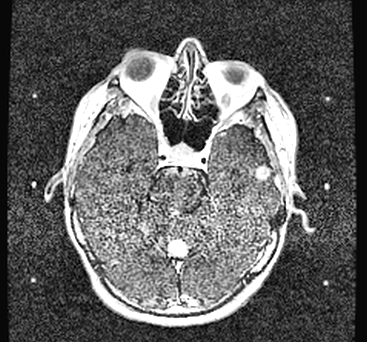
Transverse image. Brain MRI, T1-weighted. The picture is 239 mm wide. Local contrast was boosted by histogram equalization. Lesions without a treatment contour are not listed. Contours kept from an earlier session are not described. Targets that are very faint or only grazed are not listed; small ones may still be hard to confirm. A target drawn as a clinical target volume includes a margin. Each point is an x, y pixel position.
- There is a metastasis, 16 x 14 mm, at (175, 248).
- There is a metastasis on the left, 13 x 12 mm, at (263, 172).
- The brainstem is at (183, 193).
- Position of the left eye: (234, 76).
- Position of the right eye: (140, 66).